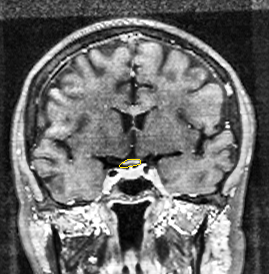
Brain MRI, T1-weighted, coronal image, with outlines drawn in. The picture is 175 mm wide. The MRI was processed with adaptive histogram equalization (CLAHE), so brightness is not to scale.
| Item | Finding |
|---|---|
| Yellow | the optic chiasm |